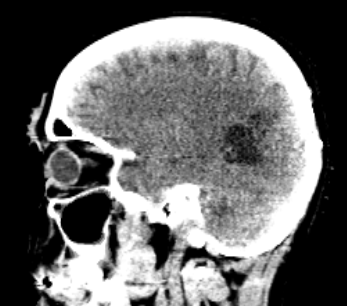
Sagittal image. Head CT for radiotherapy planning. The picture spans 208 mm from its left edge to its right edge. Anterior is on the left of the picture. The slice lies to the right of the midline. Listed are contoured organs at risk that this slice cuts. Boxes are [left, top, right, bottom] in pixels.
Position of the right optic nerve: box [80, 156, 96, 168]. Right eye: box [44, 151, 82, 187].